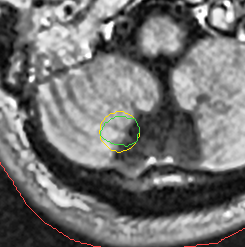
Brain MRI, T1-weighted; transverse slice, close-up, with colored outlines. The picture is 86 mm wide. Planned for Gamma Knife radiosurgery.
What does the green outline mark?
The contour of a metastasis in the right cerebellar hemisphere, treated in an earlier session.
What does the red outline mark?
The external contour of the head.
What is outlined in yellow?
The prescription isodose surface of an earlier Gamma Knife session (18 Gy, 65% line).